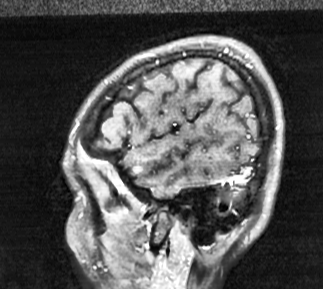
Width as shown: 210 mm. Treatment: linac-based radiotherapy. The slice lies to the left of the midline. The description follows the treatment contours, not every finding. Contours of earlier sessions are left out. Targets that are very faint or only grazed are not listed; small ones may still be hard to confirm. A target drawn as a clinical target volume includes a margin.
Sagittal image. Planning MRI of the brain, T1. There is a metastasis in the left temporal lobe, 7 mm.